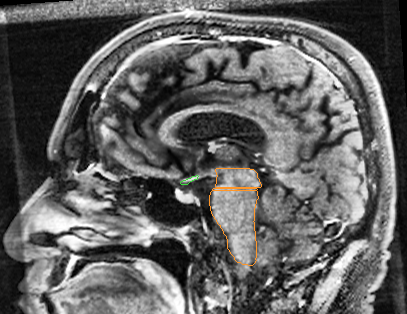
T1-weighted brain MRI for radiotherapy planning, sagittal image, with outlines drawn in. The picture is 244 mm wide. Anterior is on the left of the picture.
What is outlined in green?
The optic chiasm.
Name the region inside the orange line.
The brainstem.